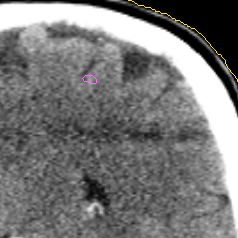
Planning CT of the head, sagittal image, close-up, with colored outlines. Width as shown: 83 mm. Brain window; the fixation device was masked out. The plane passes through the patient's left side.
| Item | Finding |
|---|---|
| Magenta | the gross tumor volume (GTV) of a metastasis in the left frontal lobe |
| Yellow | the external contour of the head |